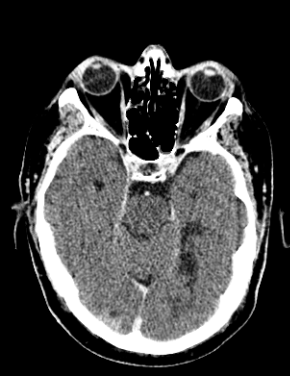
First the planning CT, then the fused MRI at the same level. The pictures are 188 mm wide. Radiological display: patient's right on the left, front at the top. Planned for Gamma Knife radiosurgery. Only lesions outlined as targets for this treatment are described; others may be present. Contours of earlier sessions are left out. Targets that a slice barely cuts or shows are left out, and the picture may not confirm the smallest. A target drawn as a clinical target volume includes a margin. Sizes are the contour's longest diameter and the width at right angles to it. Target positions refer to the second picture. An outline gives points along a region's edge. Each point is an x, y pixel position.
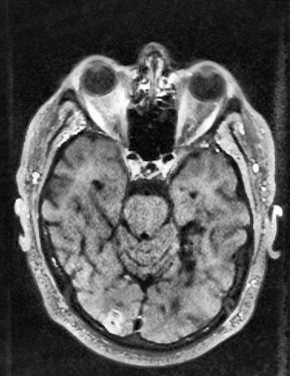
{"target": "metastasis in the right occipital lobe, 18 x 16 mm, outline 112,310 124,313 123,333 120,336 111,334 102,324 103,318"}